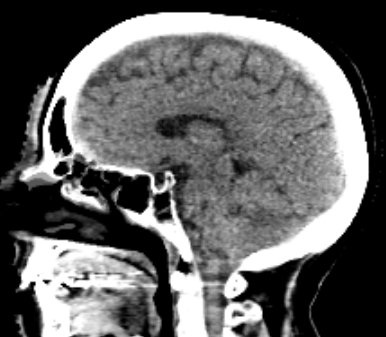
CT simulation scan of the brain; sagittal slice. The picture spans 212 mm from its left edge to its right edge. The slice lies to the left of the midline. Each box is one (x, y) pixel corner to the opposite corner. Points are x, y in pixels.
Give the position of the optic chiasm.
box (155, 163) to (172, 169)
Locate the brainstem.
box (183, 154) to (236, 262)
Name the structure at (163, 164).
The optic chiasm.